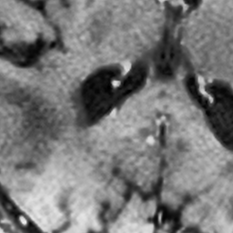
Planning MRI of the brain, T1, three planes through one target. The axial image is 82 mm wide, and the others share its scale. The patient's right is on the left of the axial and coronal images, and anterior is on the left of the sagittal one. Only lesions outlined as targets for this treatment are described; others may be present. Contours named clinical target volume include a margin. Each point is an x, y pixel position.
Axial: 3 mm across and 3 mm from front to back.
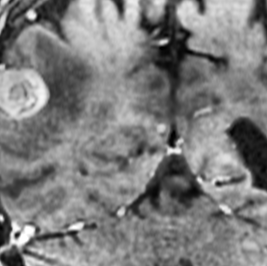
Coronal: 3 mm wide and 2 mm high, (161, 127).
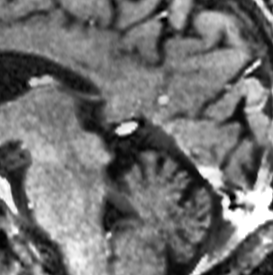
Sagittal: 3 mm from front to back and 2 mm high, (164, 98).
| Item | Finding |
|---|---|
| Target | metastasis in the right occipital lobe, 3 x 3 x 2 mm, 0.011 mL |